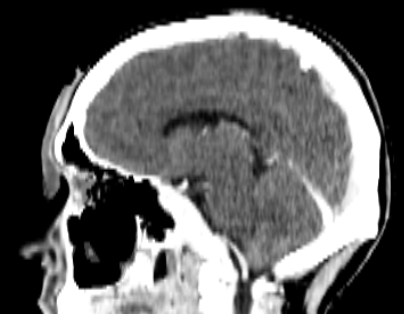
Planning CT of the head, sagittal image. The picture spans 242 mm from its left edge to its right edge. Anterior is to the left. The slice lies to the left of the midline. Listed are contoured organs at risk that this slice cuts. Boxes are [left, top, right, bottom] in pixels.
The left optic nerve is at box [164, 182, 172, 188]. The brainstem is at box [205, 165, 251, 226].